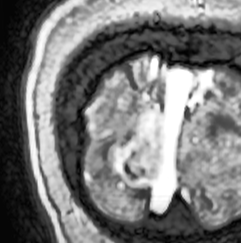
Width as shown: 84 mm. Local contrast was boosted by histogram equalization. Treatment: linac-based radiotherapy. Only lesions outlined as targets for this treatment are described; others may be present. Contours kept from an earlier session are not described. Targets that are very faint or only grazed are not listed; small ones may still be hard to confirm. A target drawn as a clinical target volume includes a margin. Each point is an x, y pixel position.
Findings: Coronal image, close-up. Planning MRI of the brain, T1. A metastasis in the right parieto-occipital region measures 34 x 21 mm; position: (141, 163).
Impression: Metastasis in the right parieto-occipital region.